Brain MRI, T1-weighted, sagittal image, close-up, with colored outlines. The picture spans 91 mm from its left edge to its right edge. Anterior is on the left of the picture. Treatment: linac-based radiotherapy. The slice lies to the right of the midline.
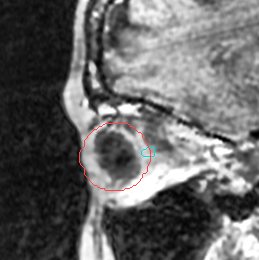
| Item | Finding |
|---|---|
| Cyan | the right optic nerve |
| Red | the right eye |